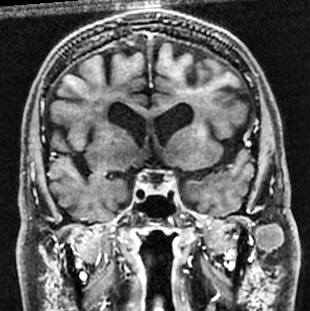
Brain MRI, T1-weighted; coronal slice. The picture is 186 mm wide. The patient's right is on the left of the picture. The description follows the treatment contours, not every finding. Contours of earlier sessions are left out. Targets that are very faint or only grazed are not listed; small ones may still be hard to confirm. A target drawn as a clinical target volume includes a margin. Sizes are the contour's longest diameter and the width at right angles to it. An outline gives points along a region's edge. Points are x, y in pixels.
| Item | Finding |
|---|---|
| Target | metastasis in the left internal capsule, 8 x 5 mm, outline (200, 126) (204, 127) (205, 139) (200, 139) (198, 136) (198, 127) |